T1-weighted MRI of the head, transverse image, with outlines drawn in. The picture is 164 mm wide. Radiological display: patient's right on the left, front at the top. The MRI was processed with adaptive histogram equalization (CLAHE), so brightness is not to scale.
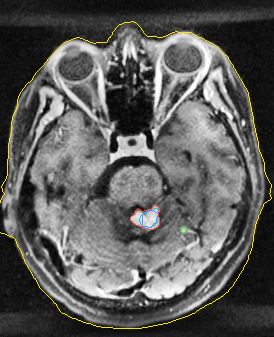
{"green": "the gross tumor volume (GTV) of a metastasis on the left", "cyan": "the prescription isodose surface of an earlier Gamma Knife session (17 Gy, 50% line)", "blue": "the contour of a metastasis in the left cerebellar hemisphere, treated in an earlier session", "red": "the gross tumor volume (GTV) of a metastasis in the left cerebellar hemisphere", "yellow": "the external contour of the head"}